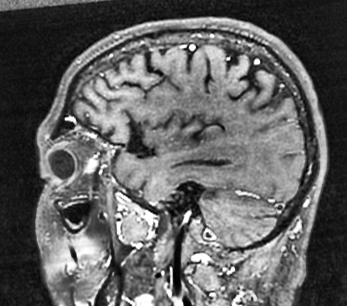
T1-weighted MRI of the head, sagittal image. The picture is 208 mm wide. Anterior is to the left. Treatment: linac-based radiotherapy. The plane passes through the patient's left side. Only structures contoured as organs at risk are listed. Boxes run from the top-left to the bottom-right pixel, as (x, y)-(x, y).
The left eye is at box (45, 146)-(80, 183).